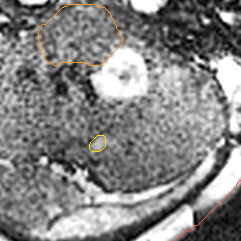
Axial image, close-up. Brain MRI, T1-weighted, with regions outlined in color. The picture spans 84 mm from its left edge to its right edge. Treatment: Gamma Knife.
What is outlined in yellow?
The gross tumor volume (GTV) of a metastasis.
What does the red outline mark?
The external contour of the head.
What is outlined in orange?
The brainstem.